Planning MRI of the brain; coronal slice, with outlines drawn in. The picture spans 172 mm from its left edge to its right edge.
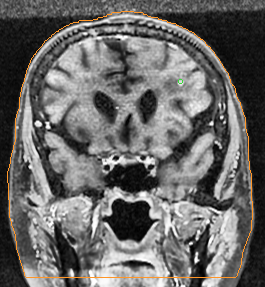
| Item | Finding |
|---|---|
| Green | the gross tumor volume (GTV) of a metastasis in the left frontal lobe |
| Orange | the external contour of the head |